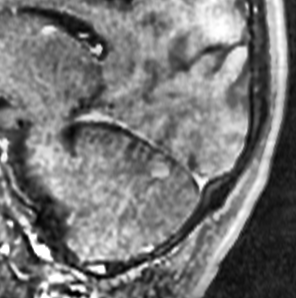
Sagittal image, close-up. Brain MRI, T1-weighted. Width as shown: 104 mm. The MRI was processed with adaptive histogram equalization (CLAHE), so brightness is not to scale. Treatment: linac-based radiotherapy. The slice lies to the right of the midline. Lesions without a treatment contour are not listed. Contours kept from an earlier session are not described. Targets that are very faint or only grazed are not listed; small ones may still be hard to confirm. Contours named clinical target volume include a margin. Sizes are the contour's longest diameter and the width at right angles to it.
{"target": "metastasis in the right cerebellar hemisphere, 6 x 5 mm"}